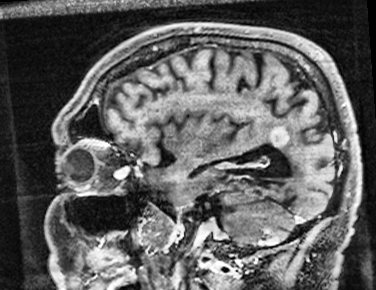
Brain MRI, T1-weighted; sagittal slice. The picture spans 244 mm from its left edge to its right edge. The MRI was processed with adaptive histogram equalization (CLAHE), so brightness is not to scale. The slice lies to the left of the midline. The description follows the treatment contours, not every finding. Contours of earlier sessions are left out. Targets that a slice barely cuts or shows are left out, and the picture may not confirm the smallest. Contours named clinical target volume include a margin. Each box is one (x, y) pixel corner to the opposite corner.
{"target 1": "metastasis in the left cerebellar hemisphere, 16 x 8 mm, box (258, 236) to (282, 246); box (261, 228) to (279, 235)", "target 2": "metastasis in the left parietal lobe, 15 x 14 mm, box (269, 126) to (289, 148)"}